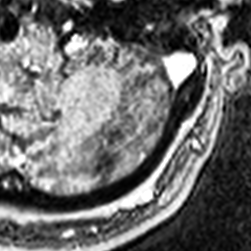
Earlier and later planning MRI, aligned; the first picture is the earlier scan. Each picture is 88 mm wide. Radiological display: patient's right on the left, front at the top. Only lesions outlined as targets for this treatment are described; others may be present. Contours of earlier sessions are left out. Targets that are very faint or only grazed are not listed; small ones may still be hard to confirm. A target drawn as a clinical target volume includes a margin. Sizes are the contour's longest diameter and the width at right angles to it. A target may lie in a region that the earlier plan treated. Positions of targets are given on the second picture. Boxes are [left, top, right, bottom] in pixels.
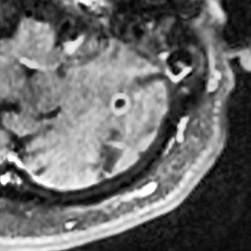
On the later scan a metastasis in the left cerebellar hemisphere was outlined as a new target, 8 x 7 mm, position box [111, 91, 132, 113]; the earlier plan had no target here.